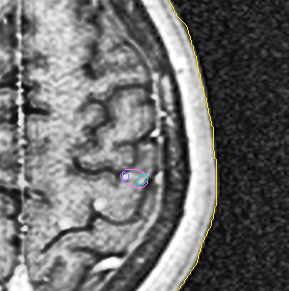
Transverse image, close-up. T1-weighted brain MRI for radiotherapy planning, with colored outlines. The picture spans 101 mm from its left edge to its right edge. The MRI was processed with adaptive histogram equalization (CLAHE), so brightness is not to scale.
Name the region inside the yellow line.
The external contour of the head.
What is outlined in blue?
The contour of a metastasis in the left frontal lobe, treated in an earlier session.
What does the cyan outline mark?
The contour of a metastasis in the left frontoparietal region, treated in an earlier session.
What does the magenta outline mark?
The prescription isodose surface of an earlier Gamma Knife session (18 Gy, 95% line).